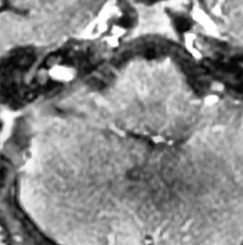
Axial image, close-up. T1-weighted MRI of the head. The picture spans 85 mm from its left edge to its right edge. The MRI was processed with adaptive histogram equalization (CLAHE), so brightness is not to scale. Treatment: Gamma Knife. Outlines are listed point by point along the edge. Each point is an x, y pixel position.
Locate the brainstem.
outline (130, 58) (176, 62) (186, 80) (179, 107) (186, 112) (184, 130) (162, 136) (143, 125) (111, 127) (116, 104) (107, 91) (119, 65)